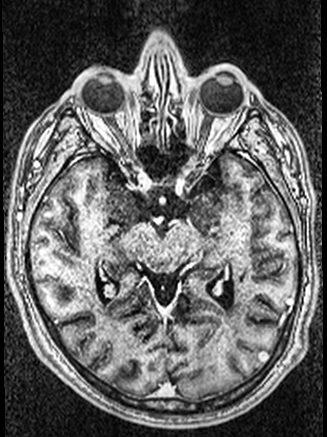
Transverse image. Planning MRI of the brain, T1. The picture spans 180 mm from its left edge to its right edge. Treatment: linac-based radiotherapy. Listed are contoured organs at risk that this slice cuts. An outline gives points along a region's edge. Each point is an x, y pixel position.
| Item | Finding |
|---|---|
| Optic chiasm | outline (152, 179) (159, 181) (165, 187) (169, 184) (179, 183) (181, 185) (181, 204) (174, 205) (169, 201) (160, 200) (158, 196) (153, 196) (151, 194) (150, 184) |
| Brainstem | outline (141, 218) (151, 218) (164, 231) (167, 229) (178, 218) (181, 218) (188, 225) (188, 232) (184, 235) (176, 236) (170, 240) (154, 240) (152, 238) (147, 238) (140, 235) (135, 230) (138, 221) |
| Right eye | outline (102, 75) (120, 80) (128, 90) (128, 106) (116, 120) (95, 120) (83, 105) (88, 83) |
| Right optic nerve | outline (112, 121) (117, 121) (120, 125) (120, 132) (123, 137) (122, 139) (126, 143) (128, 143) (136, 161) (140, 164) (140, 167) (151, 176) (151, 181) (146, 181) (141, 178) (139, 174) (126, 161) (126, 156) (123, 153) (121, 144) (108, 131) (108, 123) |
| Right lens | outline (101, 80) (111, 80) (114, 86) (102, 89) |
| Left optic nerve | outline (205, 121) (213, 122) (213, 131) (211, 133) (210, 140) (206, 145) (203, 159) (191, 173) (190, 177) (178, 188) (173, 188) (174, 181) (181, 173) (183, 173) (188, 168) (193, 160) (194, 154) (199, 149) (201, 135) (203, 133) (203, 123) |
| Left eye | outline (218, 73) (239, 81) (245, 92) (243, 109) (231, 121) (207, 120) (196, 103) (203, 80) |
| Left optic tract | outline (179, 204) (182, 204) (194, 218) (200, 218) (205, 225) (201, 226) (195, 223) (191, 217) (184, 215) (178, 208) |